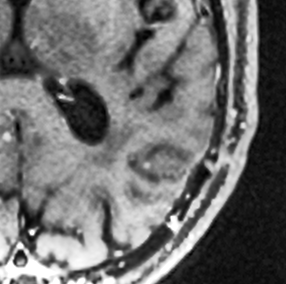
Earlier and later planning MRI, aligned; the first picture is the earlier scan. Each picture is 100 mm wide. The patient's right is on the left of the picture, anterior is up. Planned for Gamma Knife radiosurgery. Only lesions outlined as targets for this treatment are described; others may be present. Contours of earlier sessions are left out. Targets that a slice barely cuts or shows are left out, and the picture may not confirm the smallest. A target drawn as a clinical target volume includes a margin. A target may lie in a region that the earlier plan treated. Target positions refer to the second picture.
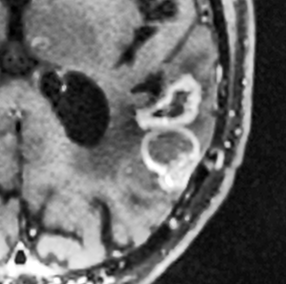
On the later scan a metastasis in the left parietal lobe was outlined as a new target, 18 x 12 mm; the earlier plan had no target here.